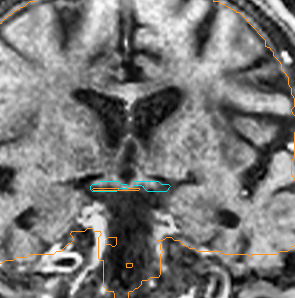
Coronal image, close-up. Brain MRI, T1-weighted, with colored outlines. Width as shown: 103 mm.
{"orange": "the brain", "cyan": "the optic chiasm"}